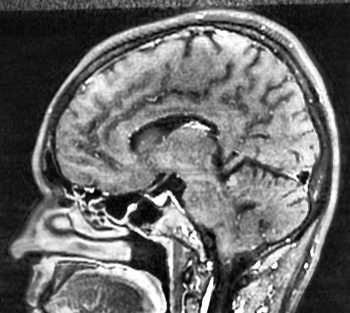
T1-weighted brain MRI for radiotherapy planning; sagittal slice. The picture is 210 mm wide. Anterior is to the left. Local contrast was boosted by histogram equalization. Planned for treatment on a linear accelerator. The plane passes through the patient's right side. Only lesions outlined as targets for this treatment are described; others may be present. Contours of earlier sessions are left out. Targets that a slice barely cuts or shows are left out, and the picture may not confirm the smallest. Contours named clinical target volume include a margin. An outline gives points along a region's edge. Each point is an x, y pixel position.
- A metastasis in the right cerebellar hemisphere, 8 x 7 mm: outline (232, 177) (238, 178) (238, 187) (236, 189) (229, 189) (226, 185) (229, 183) (229, 179).
- The right optic tract is at outline (168, 177) (169, 180) (167, 183) (162, 183) (163, 179) (165, 179).
- Position of the right optic nerve: outline (144, 189) (147, 189) (149, 192) (143, 193).
- The brainstem is at outline (208, 161) (215, 163) (215, 172) (225, 184) (230, 208) (237, 217) (234, 256) (229, 259) (221, 259) (214, 230) (202, 228) (188, 215) (184, 184) (173, 175) (181, 167).